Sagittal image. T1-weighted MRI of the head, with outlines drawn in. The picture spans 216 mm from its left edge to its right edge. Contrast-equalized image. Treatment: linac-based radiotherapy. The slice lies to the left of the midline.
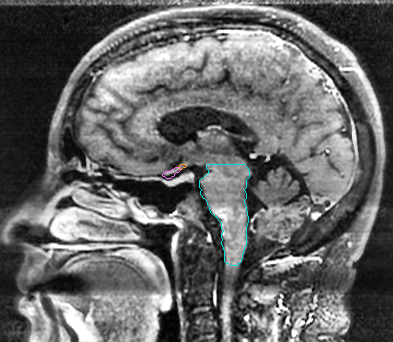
{"cyan": "the brainstem", "magenta": "the optic chiasm", "orange": "the left optic tract"}